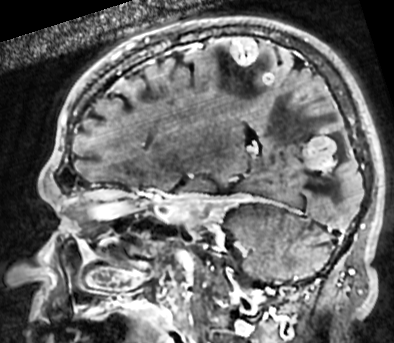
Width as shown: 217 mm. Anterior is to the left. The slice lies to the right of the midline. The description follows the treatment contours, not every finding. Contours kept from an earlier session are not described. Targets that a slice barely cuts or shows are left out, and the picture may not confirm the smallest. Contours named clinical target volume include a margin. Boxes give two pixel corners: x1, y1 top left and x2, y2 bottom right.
Brain MRI, T1-weighted, sagittal image. There is a metastasis in the right frontal lobe, 16 mm, at box x1=231 y1=37 x2=259 y2=65. There is a metastasis in the right frontoparietal region, 6 mm, at box x1=264 y1=73 x2=274 y2=83. There is a metastasis in the right parieto-occipital region, 20 x 18 mm, at box x1=304 y1=136 x2=336 y2=172.